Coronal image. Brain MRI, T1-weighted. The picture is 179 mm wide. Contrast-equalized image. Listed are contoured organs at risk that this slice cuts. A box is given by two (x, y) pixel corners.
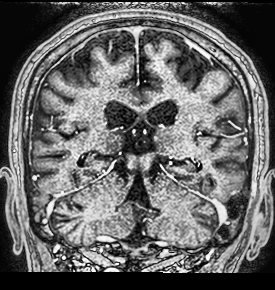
Right hippocampus: box (85, 159)-(96, 168). Left hippocampus: box (181, 165)-(197, 175).